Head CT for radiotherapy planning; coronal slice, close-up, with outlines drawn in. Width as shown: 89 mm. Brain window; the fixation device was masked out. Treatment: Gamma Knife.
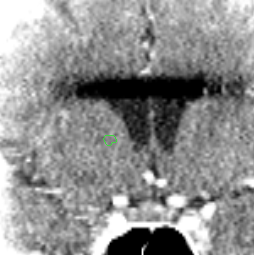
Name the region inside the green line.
The gross tumor volume (GTV) of a metastasis in the right deep gray matter region.